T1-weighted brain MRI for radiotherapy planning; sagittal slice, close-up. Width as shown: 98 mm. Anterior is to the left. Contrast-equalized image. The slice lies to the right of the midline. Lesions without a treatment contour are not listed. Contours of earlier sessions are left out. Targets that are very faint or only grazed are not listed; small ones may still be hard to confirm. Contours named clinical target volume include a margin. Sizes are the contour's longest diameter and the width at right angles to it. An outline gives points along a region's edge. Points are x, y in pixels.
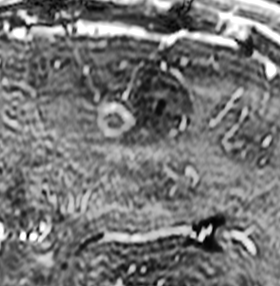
Findings: There is a tumor in the right frontoparietal region, 41 x 37 mm, at outline 155,54 180,60 182,76 199,89 193,135 166,158 120,158 95,139 89,102 112,72.
Impression: Tumor in the right frontoparietal region.